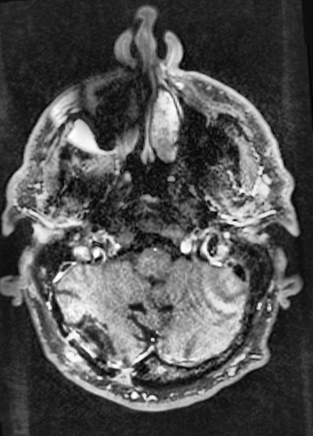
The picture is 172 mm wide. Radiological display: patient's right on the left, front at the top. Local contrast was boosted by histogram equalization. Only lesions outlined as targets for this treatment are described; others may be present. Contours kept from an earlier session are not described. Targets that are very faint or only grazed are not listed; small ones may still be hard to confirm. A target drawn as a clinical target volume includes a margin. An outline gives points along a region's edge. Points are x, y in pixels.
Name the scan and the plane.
Planning MRI of the brain, T1, axial image.
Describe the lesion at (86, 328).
There is a surgical cavity in the right cerebellar hemisphere, 43 x 23 mm.